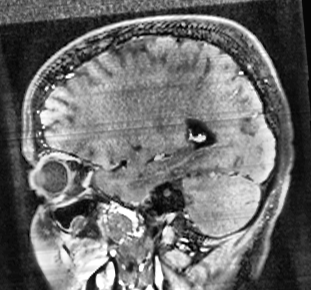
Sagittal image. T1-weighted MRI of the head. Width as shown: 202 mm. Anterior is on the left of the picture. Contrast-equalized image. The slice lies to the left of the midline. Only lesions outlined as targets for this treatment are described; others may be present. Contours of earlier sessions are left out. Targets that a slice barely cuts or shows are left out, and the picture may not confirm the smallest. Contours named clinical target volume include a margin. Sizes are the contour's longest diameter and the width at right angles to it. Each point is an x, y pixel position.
A metastasis on the left, 4 mm: (212, 174).